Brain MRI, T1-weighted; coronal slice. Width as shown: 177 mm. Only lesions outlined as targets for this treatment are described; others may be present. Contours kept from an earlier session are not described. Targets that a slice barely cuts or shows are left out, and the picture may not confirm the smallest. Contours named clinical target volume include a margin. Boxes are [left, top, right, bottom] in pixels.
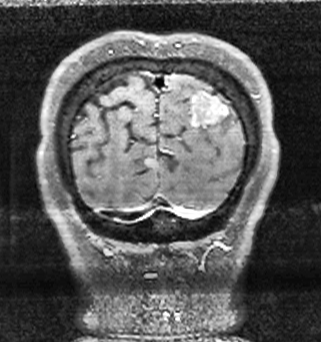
- There is a metastasis in the right occipital lobe, 8 x 5 mm, at box [145, 159, 159, 169].
- A metastasis in the left precuneus measures 23 x 21 mm; position: box [189, 92, 230, 131].